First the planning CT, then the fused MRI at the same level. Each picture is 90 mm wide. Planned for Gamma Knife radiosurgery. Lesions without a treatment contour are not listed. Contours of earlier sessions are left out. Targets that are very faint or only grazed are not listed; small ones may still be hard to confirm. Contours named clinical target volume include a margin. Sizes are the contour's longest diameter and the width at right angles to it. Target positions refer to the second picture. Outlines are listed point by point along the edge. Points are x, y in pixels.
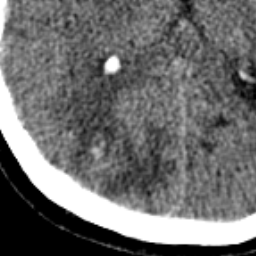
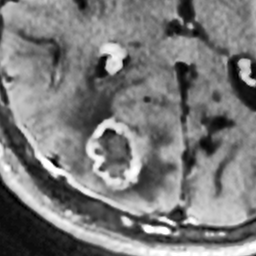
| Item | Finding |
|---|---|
| Target | metastasis in the right parieto-occipital region, 25 x 17 mm, outline 103,121 128,128 139,161 135,180 122,189 110,185 87,155 87,143 |